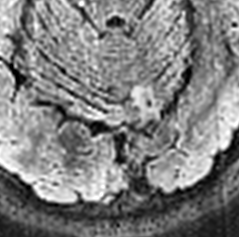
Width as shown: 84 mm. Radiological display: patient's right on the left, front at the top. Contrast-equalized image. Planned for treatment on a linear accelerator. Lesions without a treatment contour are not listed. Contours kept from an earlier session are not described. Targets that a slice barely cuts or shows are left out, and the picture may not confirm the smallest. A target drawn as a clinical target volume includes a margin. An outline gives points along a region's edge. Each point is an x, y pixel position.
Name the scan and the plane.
Planning MRI of the brain; transverse slice, close-up.
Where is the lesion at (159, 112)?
A resection cavity of 18 x 15 mm lies in the left posterior fossa.